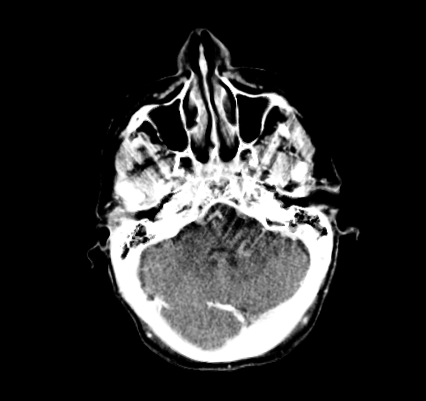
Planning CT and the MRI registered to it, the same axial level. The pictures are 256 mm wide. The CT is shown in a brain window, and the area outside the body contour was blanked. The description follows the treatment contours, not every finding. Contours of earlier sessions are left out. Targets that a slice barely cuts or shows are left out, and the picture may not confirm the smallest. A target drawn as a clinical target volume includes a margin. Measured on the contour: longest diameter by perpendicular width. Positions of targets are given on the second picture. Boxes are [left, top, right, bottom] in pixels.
Brainstem: box [198, 217, 238, 253].
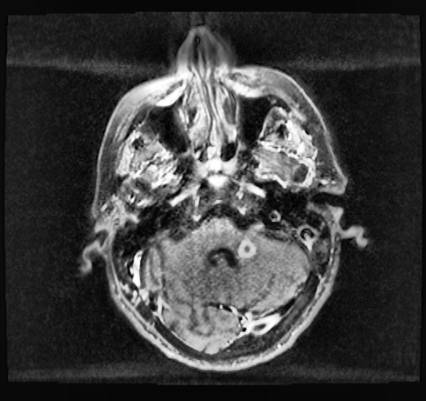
- A metastasis in the left cerebellar hemisphere measures 12 x 10 mm; position: box [238, 239, 256, 258].